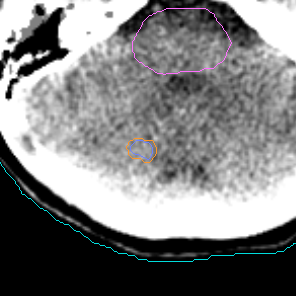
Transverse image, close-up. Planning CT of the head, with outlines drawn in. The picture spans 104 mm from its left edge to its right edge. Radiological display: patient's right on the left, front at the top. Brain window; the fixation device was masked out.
{"blue": "the gross tumor volume (GTV) of a metastasis in the right cerebellar hemisphere", "orange": "the planning target volume (PTV)", "cyan": "the external contour of the head", "magenta": "the brainstem"}